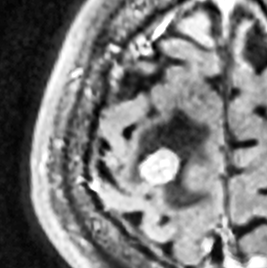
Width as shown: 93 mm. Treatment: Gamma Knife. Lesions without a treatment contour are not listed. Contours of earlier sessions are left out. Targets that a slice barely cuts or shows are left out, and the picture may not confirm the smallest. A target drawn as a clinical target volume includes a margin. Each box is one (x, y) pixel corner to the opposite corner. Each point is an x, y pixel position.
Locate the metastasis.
There is a metastasis in the right frontal lobe, 13 x 11 mm, at box (142, 149) to (178, 182).
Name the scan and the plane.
Transverse image, close-up. Brain MRI, T1-weighted.